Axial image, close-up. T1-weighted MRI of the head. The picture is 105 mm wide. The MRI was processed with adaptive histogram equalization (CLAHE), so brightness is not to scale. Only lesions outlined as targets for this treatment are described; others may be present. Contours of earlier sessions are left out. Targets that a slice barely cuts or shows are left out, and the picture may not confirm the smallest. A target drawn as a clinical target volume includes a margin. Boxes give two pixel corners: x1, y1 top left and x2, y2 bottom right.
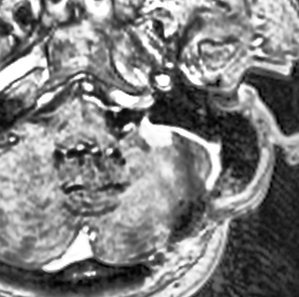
There is a metastasis in the left cerebellar hemisphere, 14 x 10 mm, at box x1=139 y1=117 x2=173 y2=147.